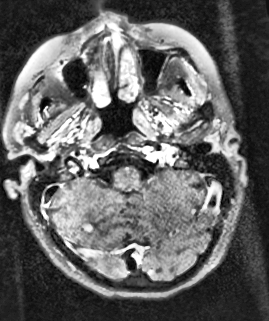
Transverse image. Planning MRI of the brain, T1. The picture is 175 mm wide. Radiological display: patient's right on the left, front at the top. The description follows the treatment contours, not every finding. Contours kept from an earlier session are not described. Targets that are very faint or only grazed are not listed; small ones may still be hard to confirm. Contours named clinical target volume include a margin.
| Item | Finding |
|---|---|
| Target | metastasis on the left, 5 mm |